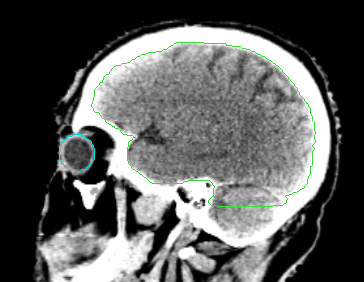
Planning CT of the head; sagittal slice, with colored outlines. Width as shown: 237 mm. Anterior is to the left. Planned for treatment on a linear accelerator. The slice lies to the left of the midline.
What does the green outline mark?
The brain.
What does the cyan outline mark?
The left eye.